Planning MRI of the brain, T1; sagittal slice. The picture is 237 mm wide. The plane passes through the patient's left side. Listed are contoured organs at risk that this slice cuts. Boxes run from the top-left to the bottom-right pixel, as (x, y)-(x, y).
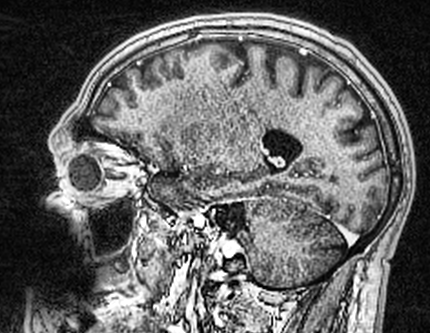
Left optic nerve: box (123, 176)-(140, 185). Left eye: box (71, 161)-(111, 200).